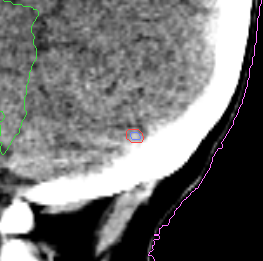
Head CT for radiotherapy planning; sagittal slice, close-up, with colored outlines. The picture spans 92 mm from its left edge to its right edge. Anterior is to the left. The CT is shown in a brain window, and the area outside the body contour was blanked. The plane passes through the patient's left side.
- Blue: the gross tumor volume (GTV) of a metastasis in the left cerebellar hemisphere.
- Red: the planning target volume (PTV).
- Magenta: the external contour of the head.
- Green: the brainstem.